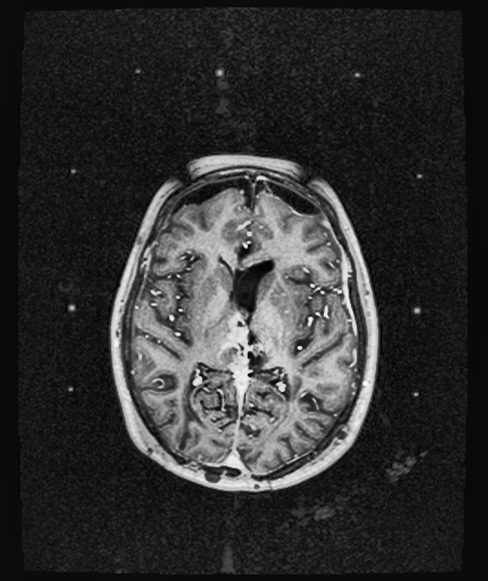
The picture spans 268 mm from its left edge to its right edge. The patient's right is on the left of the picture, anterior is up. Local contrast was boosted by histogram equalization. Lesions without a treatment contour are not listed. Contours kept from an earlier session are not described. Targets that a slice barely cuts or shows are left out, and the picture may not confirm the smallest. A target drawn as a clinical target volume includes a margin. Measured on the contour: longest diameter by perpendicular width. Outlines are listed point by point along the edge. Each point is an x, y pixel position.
T1-weighted MRI of the head, transverse image. A tumor, 34 x 24 mm: outline 236,312 245,315 250,338 261,343 262,351 252,365 242,369 241,373 232,374 227,365 218,362 217,353 228,342 231,316.